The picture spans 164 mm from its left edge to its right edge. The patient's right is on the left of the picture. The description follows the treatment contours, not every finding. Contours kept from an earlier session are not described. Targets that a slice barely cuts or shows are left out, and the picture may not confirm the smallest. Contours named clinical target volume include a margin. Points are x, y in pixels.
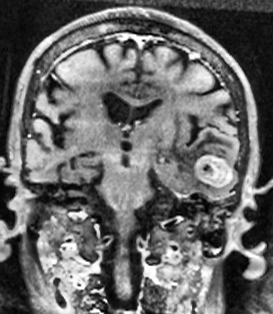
- T1-weighted brain MRI for radiotherapy planning; coronal slice.
- A metastasis in the left temporal lobe measures 24 x 20 mm; position: (216, 172).